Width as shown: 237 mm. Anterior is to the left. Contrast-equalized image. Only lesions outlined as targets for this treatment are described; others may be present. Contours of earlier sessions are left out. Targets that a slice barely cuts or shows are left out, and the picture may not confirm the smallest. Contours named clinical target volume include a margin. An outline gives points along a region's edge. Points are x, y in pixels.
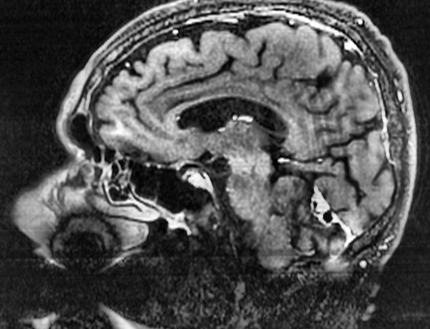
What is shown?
Sagittal image. Brain MRI, T1-weighted.
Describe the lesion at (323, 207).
A metastasis of 22 x 11 mm lies in the cerebellum.
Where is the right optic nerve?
outline 177,161 184,161 186,162 187,165 184,165 182,167 179,167 177,165 173,165 173,163 175,163
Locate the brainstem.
outline 242,152 272,155 272,234 268,238 261,236 256,221 239,214 230,188 232,166 224,156